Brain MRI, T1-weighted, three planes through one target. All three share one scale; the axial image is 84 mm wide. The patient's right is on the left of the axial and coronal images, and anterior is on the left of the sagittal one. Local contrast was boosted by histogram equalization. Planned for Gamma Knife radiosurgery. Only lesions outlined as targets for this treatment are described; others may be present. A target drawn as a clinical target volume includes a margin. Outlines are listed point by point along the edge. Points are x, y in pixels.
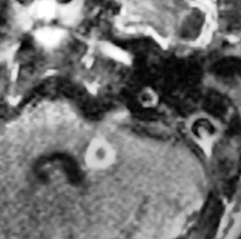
Axial: 11 mm across and 12 mm from front to back, outline 96,137 105,138 116,152 114,161 105,170 92,170 85,165 88,147.
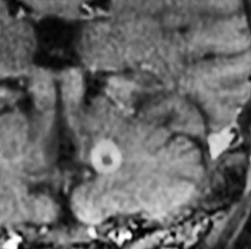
Coronal: 11 mm wide and 13 mm high, outline 103,139 112,139 121,156 120,167 112,176 96,171 91,161 95,146.
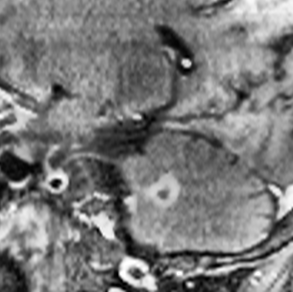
Sagittal: 12 mm from front to back and 13 mm high, outline 165,173 172,173 177,179 180,193 171,208 159,211 153,205 147,191.
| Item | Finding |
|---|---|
| Target | metastasis in the left cerebellar hemisphere, 11 x 12 x 13 mm, 0.67 mL |
| Nearby organ at risk | brainstem, 2 mm away |